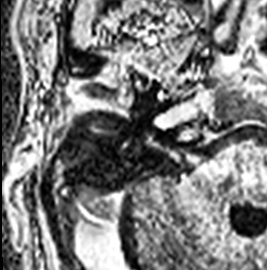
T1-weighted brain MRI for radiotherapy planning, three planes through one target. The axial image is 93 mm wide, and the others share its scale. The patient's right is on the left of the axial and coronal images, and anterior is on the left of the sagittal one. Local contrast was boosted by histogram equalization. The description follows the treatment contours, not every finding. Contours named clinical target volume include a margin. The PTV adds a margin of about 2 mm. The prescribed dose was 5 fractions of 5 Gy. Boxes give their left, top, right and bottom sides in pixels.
Axial: 20 mm across and 13 mm from front to back, box left=146, top=136, right=203, bottom=172.
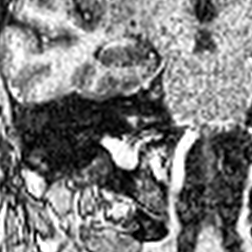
Coronal: 16 mm wide and 6 mm high, box left=109, top=112, right=156, bottom=129.
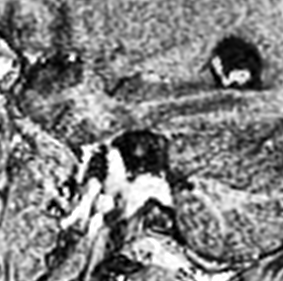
Sagittal: 7 mm from front to back and 8 mm high, box left=133, top=140, right=153, bottom=164.
The lesion in the right internal auditory canal measures 24 mm from side to side, 15 mm from front to back and 8 mm in height, with a volume of 0.57 mL. It abuts the right cochlea.